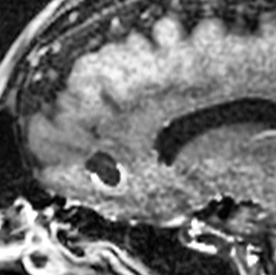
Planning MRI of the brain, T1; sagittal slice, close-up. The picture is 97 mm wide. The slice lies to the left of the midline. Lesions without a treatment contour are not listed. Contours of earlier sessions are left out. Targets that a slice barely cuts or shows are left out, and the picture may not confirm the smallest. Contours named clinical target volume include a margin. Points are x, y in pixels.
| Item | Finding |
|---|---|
| Target | metastasis in the left frontal lobe, 16 x 12 mm, (106, 169) |